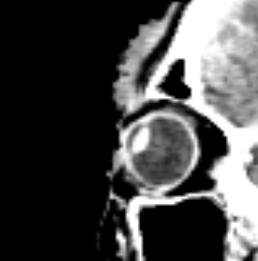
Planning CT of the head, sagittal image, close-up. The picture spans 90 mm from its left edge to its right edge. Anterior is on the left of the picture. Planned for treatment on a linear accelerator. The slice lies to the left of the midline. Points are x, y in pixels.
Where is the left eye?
(152, 150)
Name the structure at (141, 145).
The left lens.
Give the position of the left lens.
(141, 145)